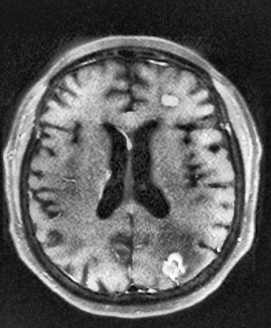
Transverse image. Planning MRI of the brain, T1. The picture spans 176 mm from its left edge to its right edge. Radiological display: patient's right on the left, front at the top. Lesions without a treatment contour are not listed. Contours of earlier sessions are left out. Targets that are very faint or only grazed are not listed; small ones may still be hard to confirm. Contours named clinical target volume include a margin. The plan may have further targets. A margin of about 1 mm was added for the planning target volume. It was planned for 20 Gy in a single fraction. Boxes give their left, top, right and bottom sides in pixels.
A metastasis in the left frontal lobe, 12 x 8 mm: box left=162, top=94, right=179, bottom=106.
{"targets": "1", "target": "metastasis in the left frontal lobe, 14 x 9 x 10 mm, 0.42 mL"}